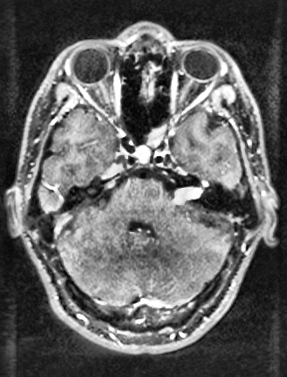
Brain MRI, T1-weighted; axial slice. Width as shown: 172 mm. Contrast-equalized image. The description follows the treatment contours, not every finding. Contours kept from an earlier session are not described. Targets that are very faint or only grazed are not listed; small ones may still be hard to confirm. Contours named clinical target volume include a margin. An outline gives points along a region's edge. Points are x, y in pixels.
{"target": "tumor in the region of the left internal auditory canal and cerebellopontine angle, 19 x 10 mm", "brainstem": "outline (128, 179) (155, 179) (161, 183) (171, 195) (163, 220) (120, 220) (114, 195)"}